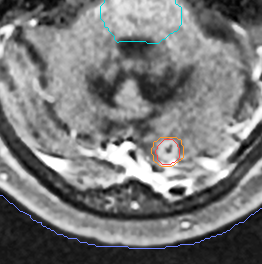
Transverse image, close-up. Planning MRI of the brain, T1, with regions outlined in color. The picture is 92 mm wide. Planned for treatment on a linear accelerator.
- Red: the gross tumor volume (GTV) of a metastasis along the left side of the tentorium.
- Orange: the combined planning target volume of several targets.
- Blue: the external contour of the head.
- Cyan: the brainstem.